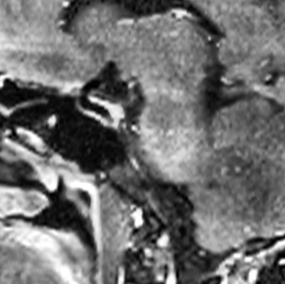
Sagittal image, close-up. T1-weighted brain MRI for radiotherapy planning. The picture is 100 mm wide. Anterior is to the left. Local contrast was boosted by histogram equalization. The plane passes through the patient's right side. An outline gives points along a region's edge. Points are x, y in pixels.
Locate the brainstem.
outline 136,73 204,77 206,85 191,98 196,103 196,132 206,145 207,169 212,172 212,184 202,197 191,199 186,188 159,182 143,165 137,123 142,92 132,77
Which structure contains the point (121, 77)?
The right optic tract.
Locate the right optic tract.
outline 120,73 131,73 132,78 117,82 116,77